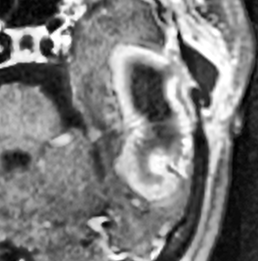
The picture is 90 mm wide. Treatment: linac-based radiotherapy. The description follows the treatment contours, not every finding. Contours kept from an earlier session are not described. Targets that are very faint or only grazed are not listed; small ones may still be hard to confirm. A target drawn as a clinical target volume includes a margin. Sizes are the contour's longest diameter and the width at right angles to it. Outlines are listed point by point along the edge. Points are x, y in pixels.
Findings: Transverse image, close-up. T1-weighted brain MRI for radiotherapy planning. A clinical target volume in the left temporal lobe measures 61 x 39 mm; position: outline 170,34 192,61 206,147 188,200 157,208 112,174 112,122 101,104 110,47 155,46.
Impression: Clinical target volume in the left temporal lobe.